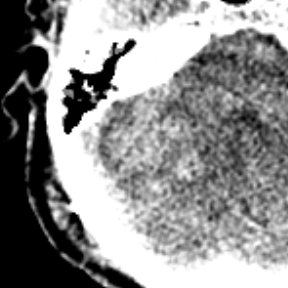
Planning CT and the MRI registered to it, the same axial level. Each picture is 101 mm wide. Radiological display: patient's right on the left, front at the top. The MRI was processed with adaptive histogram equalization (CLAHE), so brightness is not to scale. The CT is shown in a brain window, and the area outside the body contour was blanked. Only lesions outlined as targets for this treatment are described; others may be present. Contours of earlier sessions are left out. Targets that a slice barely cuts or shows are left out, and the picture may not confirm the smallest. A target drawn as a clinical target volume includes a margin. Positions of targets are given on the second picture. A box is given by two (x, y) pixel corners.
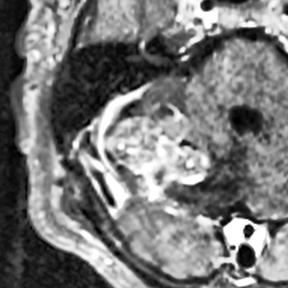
A clinical target volume in the right posterior fossa, 39 x 35 mm: box (101, 105)-(209, 201).